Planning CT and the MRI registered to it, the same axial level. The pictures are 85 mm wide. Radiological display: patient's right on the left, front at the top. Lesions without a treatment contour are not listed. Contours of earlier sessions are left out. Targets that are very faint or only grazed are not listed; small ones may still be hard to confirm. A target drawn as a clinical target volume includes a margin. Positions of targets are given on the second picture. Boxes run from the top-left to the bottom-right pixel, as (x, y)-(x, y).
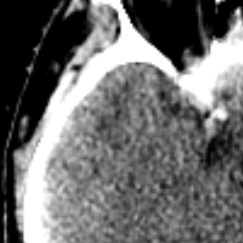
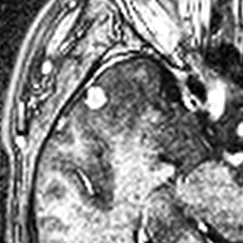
{"target": "metastasis in the right temporal lobe, 10 mm, box (84, 82)-(111, 106)"}